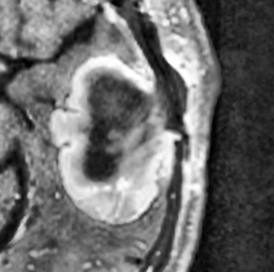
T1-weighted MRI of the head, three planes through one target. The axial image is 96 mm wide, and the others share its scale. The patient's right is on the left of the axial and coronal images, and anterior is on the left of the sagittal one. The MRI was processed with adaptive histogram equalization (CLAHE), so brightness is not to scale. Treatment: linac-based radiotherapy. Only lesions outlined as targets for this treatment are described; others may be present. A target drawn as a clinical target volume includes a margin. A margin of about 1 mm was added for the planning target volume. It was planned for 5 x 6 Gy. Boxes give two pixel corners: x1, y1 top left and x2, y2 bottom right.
Axial: 44 mm across and 59 mm from front to back, box x1=52 y1=56 x2=178 y2=225.
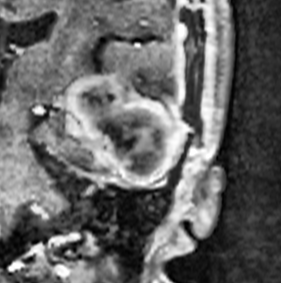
Coronal: 43 mm wide and 41 mm high.
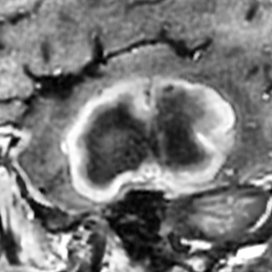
Sagittal: 61 mm from front to back and 44 mm high.
The clinical target volume in the left temporal lobe measures 44 mm from side to side, 64 mm from front to back and 45 mm in height, with a volume of 58.7 mL. It lies 5 mm from the brainstem.